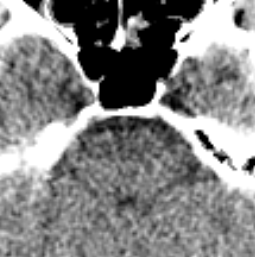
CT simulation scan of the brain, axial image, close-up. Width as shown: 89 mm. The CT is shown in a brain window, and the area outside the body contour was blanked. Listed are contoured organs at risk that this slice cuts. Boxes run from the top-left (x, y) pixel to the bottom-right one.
Position of the brainstem: box (80, 128) to (173, 206).